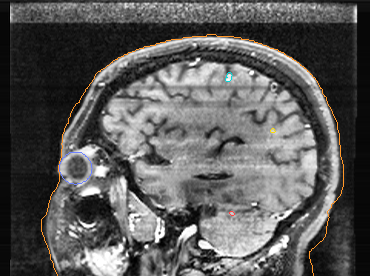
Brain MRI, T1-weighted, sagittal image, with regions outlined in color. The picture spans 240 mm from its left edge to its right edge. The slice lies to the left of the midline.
- Yellow: the gross tumor volume (GTV) of a metastasis in the left parietal lobe.
- Red: the gross tumor volume (GTV) of a metastasis in the left cerebellar hemisphere.
- Cyan: the gross tumor volume (GTV) of a metastasis in the left frontal lobe.
- Orange: the external contour of the head.
- Blue: the left eye.